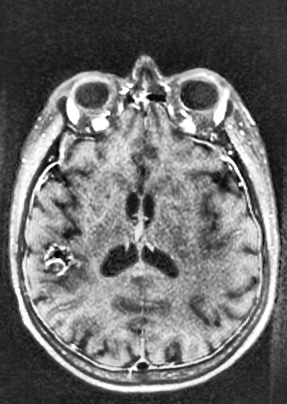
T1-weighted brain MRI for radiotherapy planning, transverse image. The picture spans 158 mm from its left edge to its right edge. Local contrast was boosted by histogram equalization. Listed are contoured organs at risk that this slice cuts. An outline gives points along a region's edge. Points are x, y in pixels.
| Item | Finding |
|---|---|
| Left eye | outline 197,71 214,77 221,88 219,104 205,115 187,113 177,97 183,78 |
| Right eye | outline 90,75 104,77 112,88 111,101 99,110 87,109 77,99 77,86 |